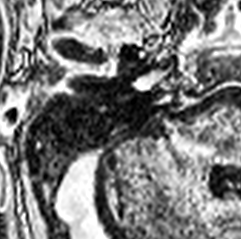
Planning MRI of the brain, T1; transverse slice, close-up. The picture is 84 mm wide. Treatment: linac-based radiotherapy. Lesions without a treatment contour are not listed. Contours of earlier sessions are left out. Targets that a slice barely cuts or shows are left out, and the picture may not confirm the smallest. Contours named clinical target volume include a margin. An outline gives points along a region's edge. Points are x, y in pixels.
{"target": "lesion in the right internal auditory canal, 23 x 8 mm, outline (131, 104) (142, 106) (150, 114) (171, 114) (174, 117) (179, 117) (188, 123) (190, 132) (179, 138) (170, 138) (164, 135) (159, 127) (144, 117) (141, 112) (133, 109)", "right cochlea": "outline (128, 90) (141, 93) (141, 105) (124, 103)"}